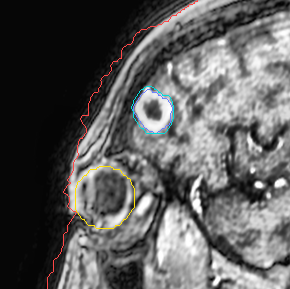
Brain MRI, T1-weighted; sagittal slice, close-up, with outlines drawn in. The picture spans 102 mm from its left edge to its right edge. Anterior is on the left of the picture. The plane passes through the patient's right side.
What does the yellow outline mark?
The right eye.
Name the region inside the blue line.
The gross tumor volume (GTV) of a metastasis in the right frontal lobe.
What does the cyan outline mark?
The combined planning target volume of several targets.
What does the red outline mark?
The external contour of the head.